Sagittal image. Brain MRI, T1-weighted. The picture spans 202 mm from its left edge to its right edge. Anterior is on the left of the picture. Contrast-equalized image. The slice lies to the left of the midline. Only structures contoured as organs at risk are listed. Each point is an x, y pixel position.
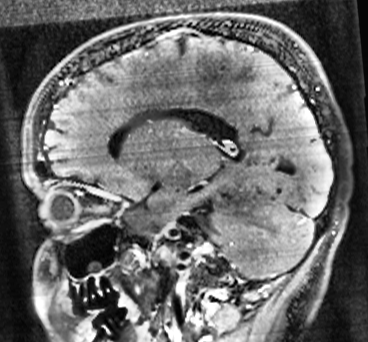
Findings: The left eye is at (62, 210). The left optic nerve is at (99, 201). Left optic tract: (175, 180).